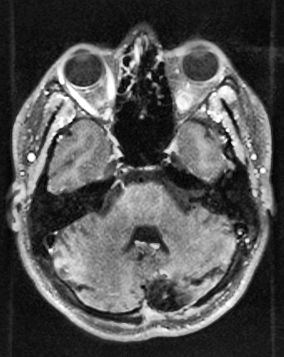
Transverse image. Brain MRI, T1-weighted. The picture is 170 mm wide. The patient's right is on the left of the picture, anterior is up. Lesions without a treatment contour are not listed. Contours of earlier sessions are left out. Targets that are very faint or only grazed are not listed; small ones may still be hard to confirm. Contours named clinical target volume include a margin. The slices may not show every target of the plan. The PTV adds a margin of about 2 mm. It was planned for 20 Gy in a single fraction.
A metastasis of 5 mm lies in the left cerebellar hemisphere.
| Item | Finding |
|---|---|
| Targets | 1 |
| Target | metastasis in the left cerebellar hemisphere, 4 x 4 x 3 mm, 0.03 mL |